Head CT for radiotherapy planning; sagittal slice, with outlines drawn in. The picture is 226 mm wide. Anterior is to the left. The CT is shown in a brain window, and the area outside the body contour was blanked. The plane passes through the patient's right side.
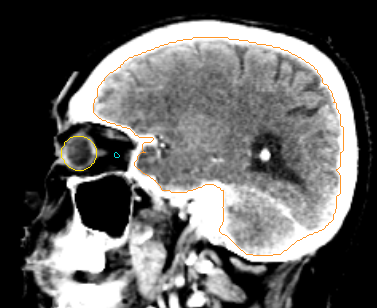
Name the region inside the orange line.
The brain.
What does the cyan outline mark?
The right optic nerve.
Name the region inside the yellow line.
The right eye.